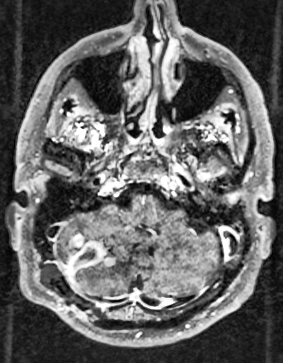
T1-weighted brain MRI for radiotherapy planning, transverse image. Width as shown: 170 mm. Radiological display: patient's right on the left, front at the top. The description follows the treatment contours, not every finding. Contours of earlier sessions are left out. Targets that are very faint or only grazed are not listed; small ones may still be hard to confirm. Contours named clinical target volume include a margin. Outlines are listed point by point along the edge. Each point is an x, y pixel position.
{"target": "clinical target volume in the right posterior fossa, 33 x 31 mm, outline (77, 232) (82, 232) (91, 239) (94, 238) (102, 241) (105, 247) (115, 255) (116, 263) (111, 267) (93, 267) (79, 271) (75, 278) (76, 286) (69, 282) (64, 263) (75, 254) (76, 249) (69, 242) (69, 238)", "brainstem": "outline (139, 194) (158, 199) (155, 212) (161, 216) (159, 226) (148, 227) (143, 223) (136, 227) (125, 225) (124, 215) (131, 211) (130, 198)"}